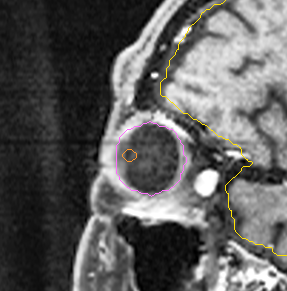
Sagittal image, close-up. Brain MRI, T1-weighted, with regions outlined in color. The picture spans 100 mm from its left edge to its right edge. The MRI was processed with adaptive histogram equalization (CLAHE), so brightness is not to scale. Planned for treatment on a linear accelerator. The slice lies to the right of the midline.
{"yellow": "the brain", "orange": "the right lens", "magenta": "the right eye"}